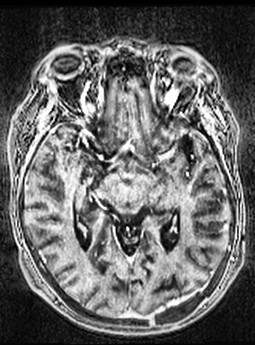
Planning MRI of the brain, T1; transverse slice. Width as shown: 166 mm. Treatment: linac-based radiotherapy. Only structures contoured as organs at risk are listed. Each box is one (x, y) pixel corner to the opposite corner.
Findings: The right eye is at box (50, 46) to (86, 81). Brainstem: box (90, 174) to (164, 217). Left eye: box (170, 50) to (199, 79). Right lens: box (65, 52) to (75, 57).